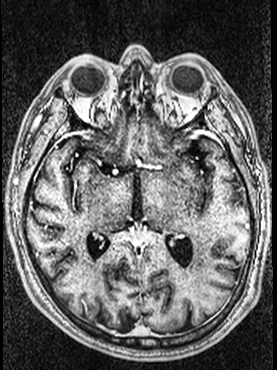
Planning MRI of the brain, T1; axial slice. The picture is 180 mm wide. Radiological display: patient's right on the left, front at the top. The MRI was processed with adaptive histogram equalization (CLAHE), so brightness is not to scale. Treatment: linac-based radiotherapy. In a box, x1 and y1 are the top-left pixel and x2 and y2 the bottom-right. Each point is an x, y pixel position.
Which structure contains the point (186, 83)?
The left eye.
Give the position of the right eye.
box x1=73 y1=67 x2=107 y2=101
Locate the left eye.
box x1=169 y1=66 x2=204 y2=101